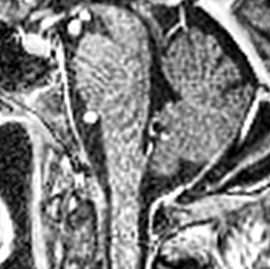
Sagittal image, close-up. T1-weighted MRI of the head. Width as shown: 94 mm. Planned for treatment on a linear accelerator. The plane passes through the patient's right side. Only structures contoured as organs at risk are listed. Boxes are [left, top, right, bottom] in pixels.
Right optic tract: box [34, 5, 57, 19]. The optic chiasm is at box [26, 19, 38, 25]. Position of the brainstem: box [74, 13, 162, 191].